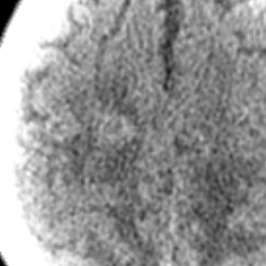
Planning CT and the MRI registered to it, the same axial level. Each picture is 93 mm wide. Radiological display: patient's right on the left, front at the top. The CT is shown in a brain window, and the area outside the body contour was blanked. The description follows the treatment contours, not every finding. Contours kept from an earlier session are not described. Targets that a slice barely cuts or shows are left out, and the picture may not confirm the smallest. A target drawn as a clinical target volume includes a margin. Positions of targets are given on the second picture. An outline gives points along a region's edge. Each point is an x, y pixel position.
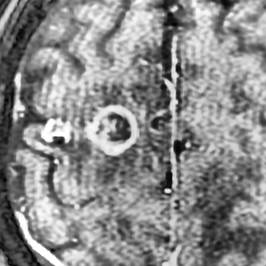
A metastasis in the right frontal lobe, 10 mm: outline (57, 119) (68, 123) (70, 136) (66, 144) (54, 146) (44, 139) (42, 131) (48, 121). A metastasis in the right frontal lobe, 18 mm: outline (103, 107) (124, 107) (136, 119) (136, 142) (120, 154) (105, 154) (89, 139) (87, 127).